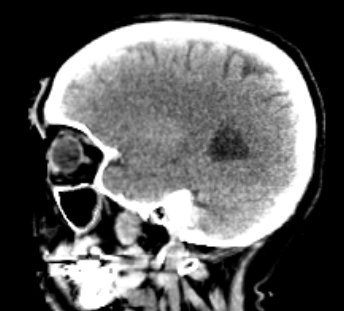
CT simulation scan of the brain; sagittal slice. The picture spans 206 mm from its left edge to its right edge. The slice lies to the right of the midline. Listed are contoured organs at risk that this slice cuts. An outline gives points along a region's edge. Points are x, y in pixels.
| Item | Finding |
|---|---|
| Right optic nerve | outline 89,156 93,156 95,161 89,160 |
| Right eye | outline 57,140 69,141 78,149 78,167 69,177 54,177 42,163 43,151 |